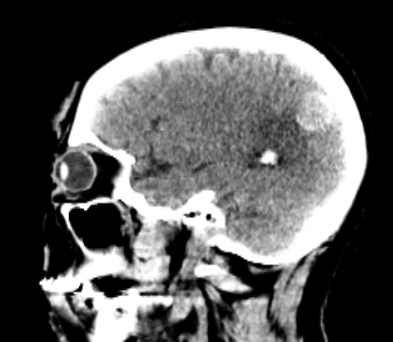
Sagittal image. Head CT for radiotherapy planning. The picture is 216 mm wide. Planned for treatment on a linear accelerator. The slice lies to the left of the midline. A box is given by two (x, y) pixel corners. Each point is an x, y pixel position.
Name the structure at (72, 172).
The left eye.
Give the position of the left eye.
box (52, 152)-(91, 194)
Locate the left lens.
box (59, 167)-(68, 183)